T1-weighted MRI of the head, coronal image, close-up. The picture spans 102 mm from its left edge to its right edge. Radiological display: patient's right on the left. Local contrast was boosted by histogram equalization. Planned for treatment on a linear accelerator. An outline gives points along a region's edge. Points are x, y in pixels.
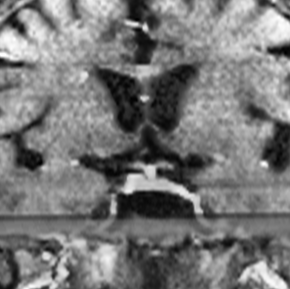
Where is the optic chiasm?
outline 133,162 147,162 150,165 154,165 156,162 169,162 171,165 179,166 175,171 127,171